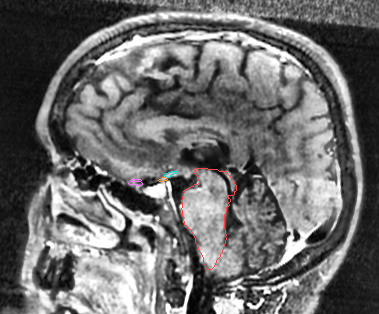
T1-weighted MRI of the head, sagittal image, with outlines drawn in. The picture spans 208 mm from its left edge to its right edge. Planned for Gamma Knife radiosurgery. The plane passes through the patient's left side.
- Magenta: the left optic nerve.
- Orange: the optic chiasm.
- Cyan: the left optic tract.
- Red: the brainstem.